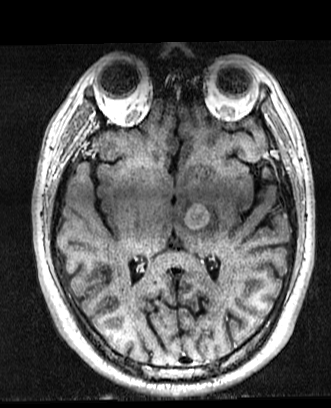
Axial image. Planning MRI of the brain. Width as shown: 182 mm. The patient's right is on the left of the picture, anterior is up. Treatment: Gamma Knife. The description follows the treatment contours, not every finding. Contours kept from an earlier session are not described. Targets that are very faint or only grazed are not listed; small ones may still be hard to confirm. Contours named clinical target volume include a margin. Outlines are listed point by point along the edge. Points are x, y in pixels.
- A metastasis in the left thalamus measures 15 x 14 mm; position: outline 193,205 203,206 210,213 208,225 198,231 185,226 185,217.